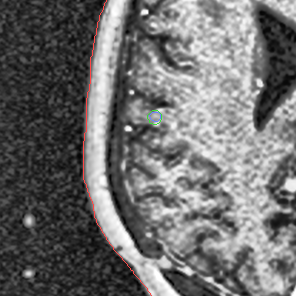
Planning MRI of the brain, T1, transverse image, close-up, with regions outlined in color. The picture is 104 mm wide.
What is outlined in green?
The prescription isodose surface of an earlier Gamma Knife session (18 Gy, 70% line).
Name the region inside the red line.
The external contour of the head.
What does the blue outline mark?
The contour of a metastasis in the right frontoparietal region, treated in an earlier session.